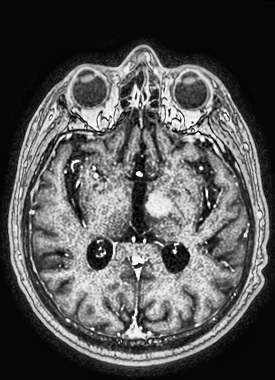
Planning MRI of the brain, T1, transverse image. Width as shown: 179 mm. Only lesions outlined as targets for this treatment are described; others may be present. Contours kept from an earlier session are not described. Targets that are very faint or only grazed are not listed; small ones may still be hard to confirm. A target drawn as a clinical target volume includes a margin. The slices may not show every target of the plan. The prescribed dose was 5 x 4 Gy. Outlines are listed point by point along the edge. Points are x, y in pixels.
A tumor on the left, 19 x 17 mm: outline 152,190 165,192 174,203 174,208 170,214 157,218 146,209 148,196.
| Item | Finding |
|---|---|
| Targets | 1 |
| Target | tumor on the left, 20 x 22 x 14 mm, 2.2 mL |